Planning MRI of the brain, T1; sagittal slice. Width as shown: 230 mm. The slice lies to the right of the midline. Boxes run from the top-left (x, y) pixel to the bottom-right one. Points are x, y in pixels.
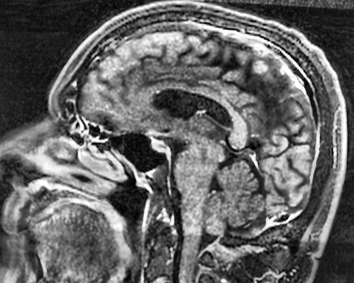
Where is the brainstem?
box (177, 137) to (225, 231)
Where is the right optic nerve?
box (146, 129) to (162, 135)
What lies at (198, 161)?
The brainstem.